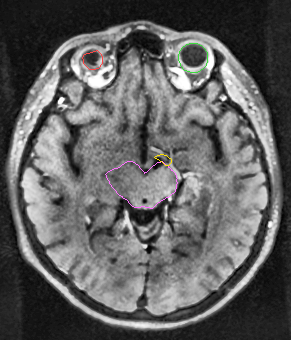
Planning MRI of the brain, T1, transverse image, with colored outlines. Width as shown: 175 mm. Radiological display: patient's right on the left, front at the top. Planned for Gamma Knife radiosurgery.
{"red": "the right eye", "magenta": "the brainstem", "yellow": "the left optic tract", "green": "the left eye"}